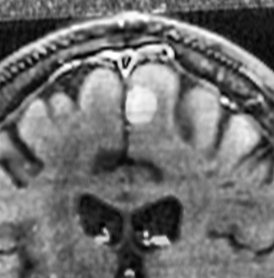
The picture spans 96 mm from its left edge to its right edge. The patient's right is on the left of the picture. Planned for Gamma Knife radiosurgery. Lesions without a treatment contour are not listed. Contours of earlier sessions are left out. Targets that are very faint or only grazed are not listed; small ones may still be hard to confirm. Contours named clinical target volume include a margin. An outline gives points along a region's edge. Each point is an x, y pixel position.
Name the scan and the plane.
Coronal image, close-up. T1-weighted MRI of the head.
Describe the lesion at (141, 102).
In the left frontoparietal region, a metastasis of 14 x 12 mm.